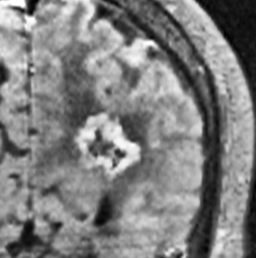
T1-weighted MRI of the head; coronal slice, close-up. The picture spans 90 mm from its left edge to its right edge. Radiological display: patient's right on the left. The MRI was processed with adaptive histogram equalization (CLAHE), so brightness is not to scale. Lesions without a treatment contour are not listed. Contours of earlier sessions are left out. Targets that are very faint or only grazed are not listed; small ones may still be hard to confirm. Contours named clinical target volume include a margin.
In the left periventricular region, a metastasis of 25 x 20 mm.